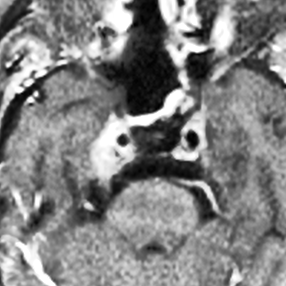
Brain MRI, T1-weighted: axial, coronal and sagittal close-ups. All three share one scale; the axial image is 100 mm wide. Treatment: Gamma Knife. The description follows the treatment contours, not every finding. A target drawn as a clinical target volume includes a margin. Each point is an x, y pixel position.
Axial: 15 mm across and 20 mm from front to back, (108, 157).
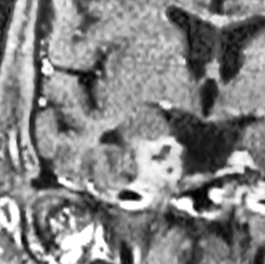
Coronal: 19 mm wide and 24 mm high, (159, 178).
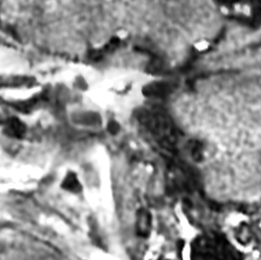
Sagittal: 22 mm from front to back and 24 mm high, (118, 91).
- The tumor at the right skull base measures 20 mm from side to side, 23 mm from front to back and 26 mm in height, with a volume of 3.5 mL.
- It lies 2 mm from the right optic nerve.